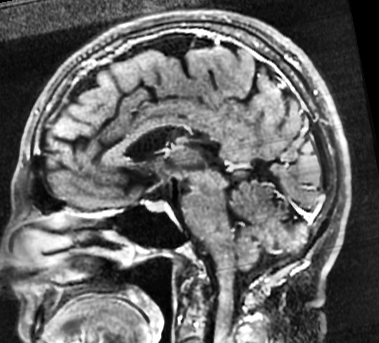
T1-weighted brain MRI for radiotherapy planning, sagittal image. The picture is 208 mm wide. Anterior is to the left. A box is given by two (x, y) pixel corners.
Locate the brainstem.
box (178, 170)-(235, 270)